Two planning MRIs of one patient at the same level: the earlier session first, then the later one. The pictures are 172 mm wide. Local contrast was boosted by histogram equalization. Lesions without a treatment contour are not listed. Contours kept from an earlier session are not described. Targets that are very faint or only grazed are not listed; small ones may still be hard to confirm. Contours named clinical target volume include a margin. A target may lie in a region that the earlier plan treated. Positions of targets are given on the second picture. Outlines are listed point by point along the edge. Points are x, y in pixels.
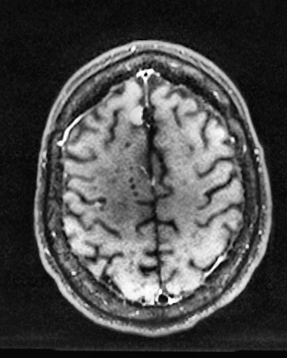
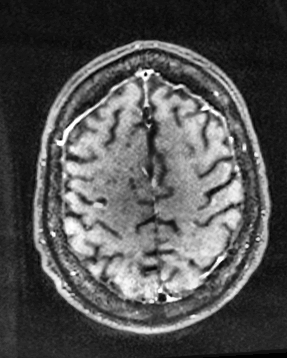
Findings: Target on the later scan only: a metastasis in the right precentral gyrus, 5 mm, position outline 95,203 100,204 101,208 96,208 94,206.